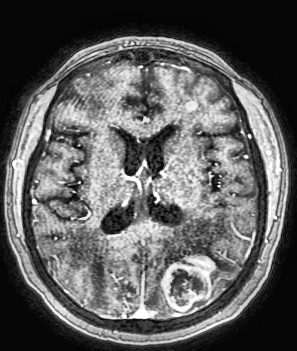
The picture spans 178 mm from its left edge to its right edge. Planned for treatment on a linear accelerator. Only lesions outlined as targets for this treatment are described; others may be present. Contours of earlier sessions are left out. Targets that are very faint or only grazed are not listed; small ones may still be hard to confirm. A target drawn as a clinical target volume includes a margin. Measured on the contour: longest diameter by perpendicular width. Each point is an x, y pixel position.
Findings: Axial image. T1-weighted MRI of the head. A metastasis in the left parietal lobe measures 37 x 30 mm; position: (189, 281). A metastasis in the left frontal lobe, 8 x 7 mm: (191, 106).
Impression: 2 targets described on this slice.